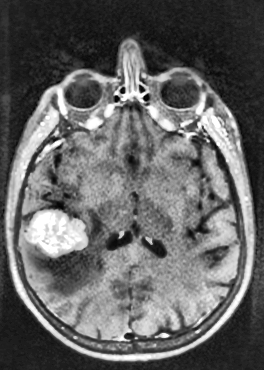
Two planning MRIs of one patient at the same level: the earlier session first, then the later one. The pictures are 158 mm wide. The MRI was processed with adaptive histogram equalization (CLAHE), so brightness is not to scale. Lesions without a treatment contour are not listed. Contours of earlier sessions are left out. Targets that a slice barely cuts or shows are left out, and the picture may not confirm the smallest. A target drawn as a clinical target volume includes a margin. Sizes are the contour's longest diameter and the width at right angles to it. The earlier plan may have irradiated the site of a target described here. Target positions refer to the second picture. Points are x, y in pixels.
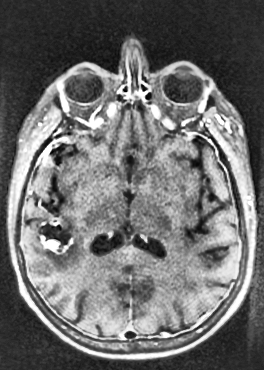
- New target on the later scan: a metastasis in the right temporal lobe, 13 x 11 mm, position (46, 160). The earlier plan had no target at this site.
- On the later scan the metastasis in the right temporal lobe was outlined again, 23 x 19 mm, position (52, 234). Its outlined volume was 13.9 mL in the earlier plan and is 4.0 mL now.